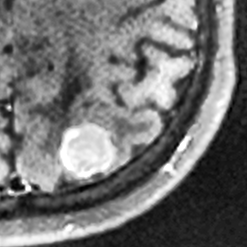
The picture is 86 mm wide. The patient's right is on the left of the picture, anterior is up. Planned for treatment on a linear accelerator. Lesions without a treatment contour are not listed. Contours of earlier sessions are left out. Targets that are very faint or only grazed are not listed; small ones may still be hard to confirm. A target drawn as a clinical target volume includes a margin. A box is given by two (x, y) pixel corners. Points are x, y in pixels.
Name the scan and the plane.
T1-weighted MRI of the head; transverse slice, close-up.
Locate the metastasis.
A metastasis in the left precuneus measures 18 mm; position: box (62, 127)-(110, 175).